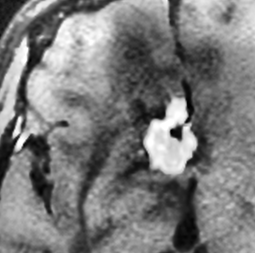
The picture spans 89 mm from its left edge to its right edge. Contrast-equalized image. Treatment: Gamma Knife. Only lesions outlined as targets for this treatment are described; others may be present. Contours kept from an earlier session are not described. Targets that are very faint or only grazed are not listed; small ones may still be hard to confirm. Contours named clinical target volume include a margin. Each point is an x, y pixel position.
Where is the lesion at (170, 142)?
A metastasis of 26 x 18 mm lies in or next to the ventricles.
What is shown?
Brain MRI, T1-weighted; transverse slice, close-up.